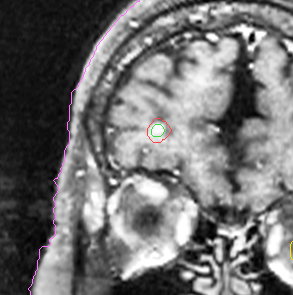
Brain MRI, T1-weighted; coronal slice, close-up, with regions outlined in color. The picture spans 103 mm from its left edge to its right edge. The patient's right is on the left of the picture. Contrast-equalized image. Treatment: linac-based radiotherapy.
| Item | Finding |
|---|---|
| Green | the gross tumor volume (GTV) of a metastasis in the right frontal lobe |
| Red | the planning target volume (PTV) |
| Yellow | the left eye |
| Magenta | the external contour of the head |